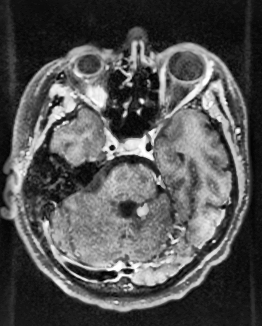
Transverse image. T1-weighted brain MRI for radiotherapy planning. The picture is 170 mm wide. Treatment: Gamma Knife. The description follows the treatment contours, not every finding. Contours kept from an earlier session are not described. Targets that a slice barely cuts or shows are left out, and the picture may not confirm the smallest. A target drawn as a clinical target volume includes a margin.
- A metastasis of 8 x 7 mm lies in the left cerebellar hemisphere.